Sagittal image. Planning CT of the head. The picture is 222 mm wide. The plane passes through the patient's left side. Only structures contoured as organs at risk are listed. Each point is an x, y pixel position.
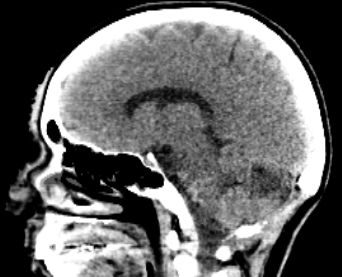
Position of the left optic nerve: (143, 150). Position of the optic chiasm: (159, 145). Brainstem: (195, 165).